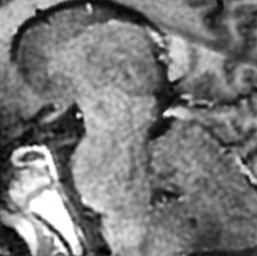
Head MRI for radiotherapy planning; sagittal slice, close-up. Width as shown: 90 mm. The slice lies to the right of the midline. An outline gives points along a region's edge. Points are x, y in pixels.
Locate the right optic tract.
outline 58,102 65,102 67,104 72,102 72,106 69,108 69,111 61,117 55,120 41,122 41,119 45,118 46,113 55,109